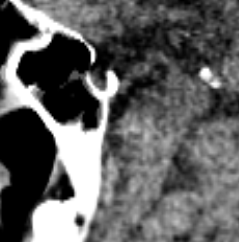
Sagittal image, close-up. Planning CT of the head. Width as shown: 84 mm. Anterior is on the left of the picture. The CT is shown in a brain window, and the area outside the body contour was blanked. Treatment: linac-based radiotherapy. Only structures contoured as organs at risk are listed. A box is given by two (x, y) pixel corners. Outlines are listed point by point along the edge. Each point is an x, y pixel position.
Optic chiasm: box (106, 45)-(122, 54). Position of the brainstem: outline (164, 62) (207, 91) (209, 111) (174, 144) (159, 172) (151, 206) (117, 236) (104, 220) (114, 195) (124, 187) (122, 114) (131, 91) (157, 91) (161, 87).